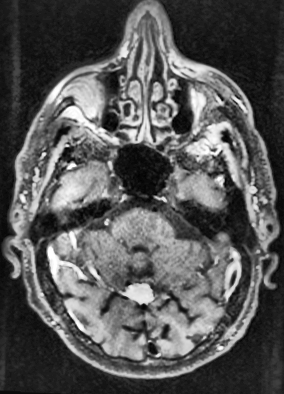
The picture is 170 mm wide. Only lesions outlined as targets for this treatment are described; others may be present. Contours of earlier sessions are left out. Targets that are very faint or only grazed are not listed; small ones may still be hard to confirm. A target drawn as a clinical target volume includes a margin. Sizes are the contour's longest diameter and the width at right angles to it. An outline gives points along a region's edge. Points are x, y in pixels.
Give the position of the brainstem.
outline 134,212 159,215 176,236 176,246 155,251 123,247 116,240 114,228
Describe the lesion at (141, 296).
A metastasis in the cerebellum measures 20 x 15 mm.
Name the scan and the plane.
Planning MRI of the brain, T1, transverse image.